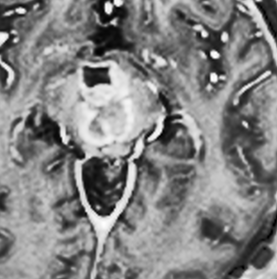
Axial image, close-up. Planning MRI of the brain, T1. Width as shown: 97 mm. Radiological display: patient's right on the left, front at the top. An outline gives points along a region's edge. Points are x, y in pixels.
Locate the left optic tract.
outline 141,66 146,66 151,71 158,81 161,92 154,93 146,85 139,70
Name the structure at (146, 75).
The left optic tract.
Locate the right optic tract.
outline 72,67 75,68 75,70 73,72 73,74 69,78 68,78 63,84 61,84 56,89 51,90 51,86 53,84 53,82 55,82 68,69 70,69